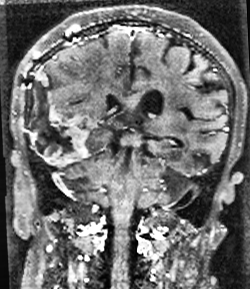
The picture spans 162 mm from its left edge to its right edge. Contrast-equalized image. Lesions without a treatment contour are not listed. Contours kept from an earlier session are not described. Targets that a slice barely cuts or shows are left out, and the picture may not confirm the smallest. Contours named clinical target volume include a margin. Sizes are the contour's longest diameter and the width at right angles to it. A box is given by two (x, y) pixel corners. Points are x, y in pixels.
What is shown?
Coronal image. Planning MRI of the brain, T1.
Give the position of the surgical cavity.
There is a resection cavity in the right temporal region, 54 x 42 mm, at box (26, 95)-(99, 166).
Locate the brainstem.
box (106, 133)-(145, 215)